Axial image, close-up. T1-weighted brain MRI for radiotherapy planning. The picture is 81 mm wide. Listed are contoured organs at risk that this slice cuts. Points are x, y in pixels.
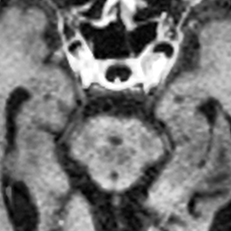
Brainstem: (115, 159).